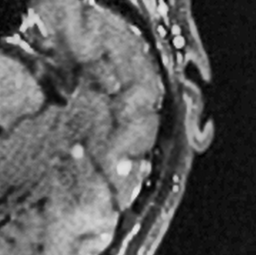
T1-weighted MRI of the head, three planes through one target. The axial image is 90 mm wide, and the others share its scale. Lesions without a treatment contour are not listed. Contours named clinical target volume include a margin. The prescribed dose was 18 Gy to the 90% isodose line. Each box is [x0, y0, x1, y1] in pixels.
Axial: 5 mm across and 5 mm from front to back.
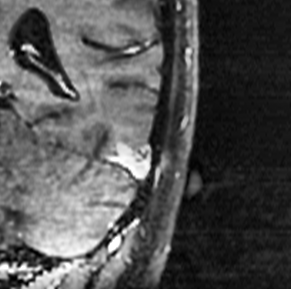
Coronal: 5 mm wide and 5 mm high.
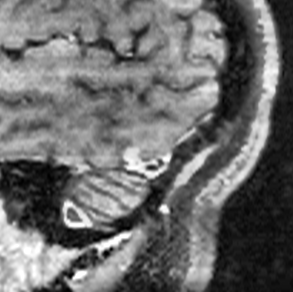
Sagittal: 6 mm from front to back and 4 mm high, box [124, 147, 140, 159].
Findings: The metastasis in the left temporal lobe measures 6 mm from side to side, 6 mm from front to back and 5 mm in height, with a volume of 0.07 mL.